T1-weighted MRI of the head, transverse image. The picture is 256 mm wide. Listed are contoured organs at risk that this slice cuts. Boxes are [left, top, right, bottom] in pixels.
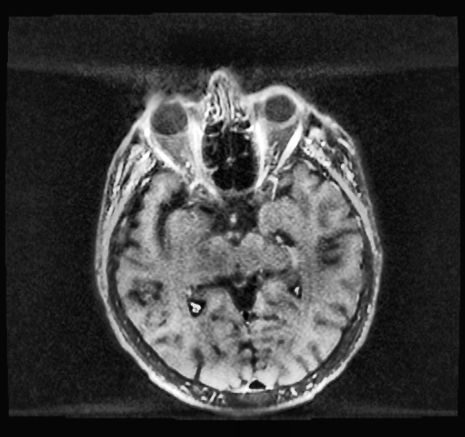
Findings: The brainstem is at box [195, 231, 279, 277].